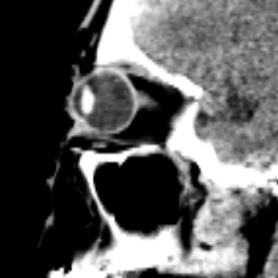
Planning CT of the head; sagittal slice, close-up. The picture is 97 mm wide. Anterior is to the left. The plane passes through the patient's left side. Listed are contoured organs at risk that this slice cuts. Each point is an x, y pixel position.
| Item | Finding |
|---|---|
| Left optic nerve | (145, 101) |
| Left eye | (103, 101) |
| Left lens | (87, 105) |